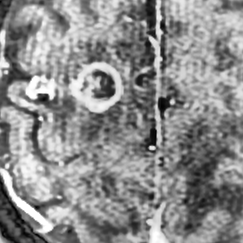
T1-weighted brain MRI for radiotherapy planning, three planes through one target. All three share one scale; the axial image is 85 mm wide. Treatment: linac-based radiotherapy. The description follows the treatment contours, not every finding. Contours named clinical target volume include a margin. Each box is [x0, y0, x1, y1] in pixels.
Axial: 18 mm across and 16 mm from front to back.
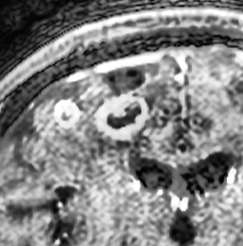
Coronal: 18 mm wide and 17 mm high, box [97, 93, 148, 142].
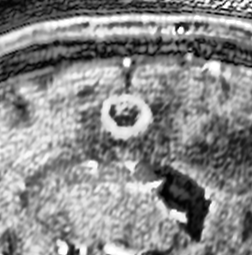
Sagittal: 16 mm from front to back and 16 mm high, box [103, 93, 150, 139].
The metastasis in the right frontal lobe measures 18 mm from side to side, 16 mm from front to back and 17 mm in height, with a volume of 2.2 mL.